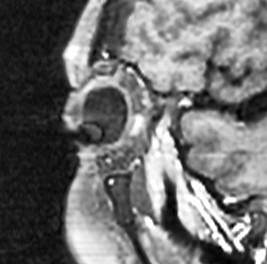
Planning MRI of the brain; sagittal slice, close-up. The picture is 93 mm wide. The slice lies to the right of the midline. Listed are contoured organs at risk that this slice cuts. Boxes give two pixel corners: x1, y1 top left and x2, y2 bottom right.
- The right eye is at box x1=64 y1=85 x2=130 y2=148.